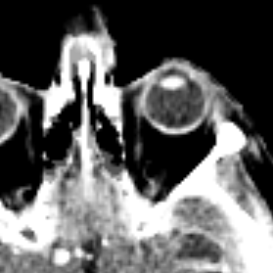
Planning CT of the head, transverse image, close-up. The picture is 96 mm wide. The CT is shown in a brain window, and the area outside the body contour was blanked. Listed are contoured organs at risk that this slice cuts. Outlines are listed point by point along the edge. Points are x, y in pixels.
The left eye is at outline (166, 62) (184, 63) (209, 86) (206, 121) (183, 138) (155, 135) (136, 107) (142, 76).